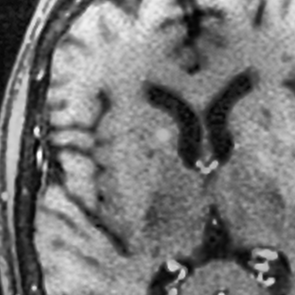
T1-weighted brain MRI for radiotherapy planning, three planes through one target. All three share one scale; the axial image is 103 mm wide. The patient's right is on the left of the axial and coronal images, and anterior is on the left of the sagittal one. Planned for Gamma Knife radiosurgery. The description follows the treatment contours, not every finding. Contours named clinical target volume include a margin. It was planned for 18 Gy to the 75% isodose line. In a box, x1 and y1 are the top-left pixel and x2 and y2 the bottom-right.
Axial: 4 mm across and 3 mm from front to back, box x1=157 y1=130 x2=169 y2=140.
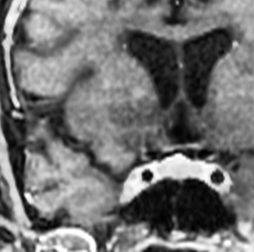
Coronal: 4 mm wide and 3 mm high, box x1=133 y1=87 x2=145 y2=96.
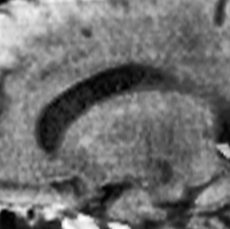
Sagittal: 4 mm from front to back and 3 mm high, box x1=81 y1=136 x2=92 y2=145.
The metastasis in the right deep gray matter region measures 4 mm from side to side, 4 mm from front to back and 3 mm in height, with a volume of 0.02 mL.